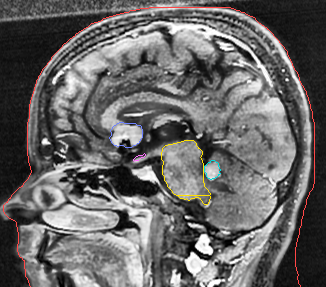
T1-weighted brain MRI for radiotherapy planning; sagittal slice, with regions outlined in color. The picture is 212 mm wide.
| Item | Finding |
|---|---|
| Cyan | the gross tumor volume (GTV) of a metastasis in the left cerebellar hemisphere |
| Blue | the gross tumor volume (GTV) of a metastasis in the corpus callosum |
| Magenta | the optic chiasm |
| Red | the external contour of the head |
| Yellow | the brainstem |